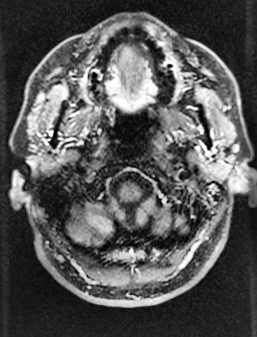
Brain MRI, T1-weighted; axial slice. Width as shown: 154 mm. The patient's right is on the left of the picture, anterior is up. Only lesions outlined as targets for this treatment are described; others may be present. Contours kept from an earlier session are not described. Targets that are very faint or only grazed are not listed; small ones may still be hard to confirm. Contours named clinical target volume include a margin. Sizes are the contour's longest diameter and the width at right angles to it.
- There is a metastasis in the right cerebellar hemisphere, 18 x 9 mm.